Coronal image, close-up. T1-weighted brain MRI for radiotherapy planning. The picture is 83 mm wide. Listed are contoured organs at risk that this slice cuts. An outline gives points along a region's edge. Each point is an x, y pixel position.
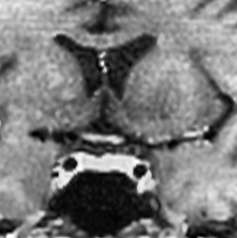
{"optic chiasm": "outline (85, 136) (123, 136) (124, 144) (90, 145) (84, 141)"}